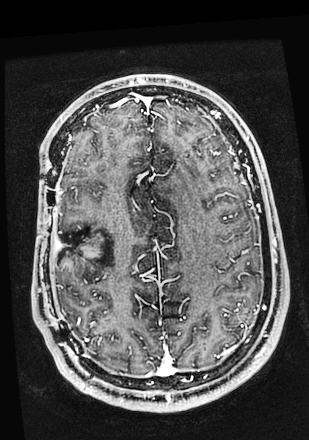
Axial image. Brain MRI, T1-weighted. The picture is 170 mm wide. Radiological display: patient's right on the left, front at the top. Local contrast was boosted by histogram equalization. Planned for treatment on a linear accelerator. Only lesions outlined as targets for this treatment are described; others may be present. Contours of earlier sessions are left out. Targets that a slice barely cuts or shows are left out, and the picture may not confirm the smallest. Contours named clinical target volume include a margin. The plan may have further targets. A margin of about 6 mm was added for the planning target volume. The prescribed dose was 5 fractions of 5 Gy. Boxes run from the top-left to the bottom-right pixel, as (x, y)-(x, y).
A tumor in the right frontoparietal region measures 28 x 17 mm; position: box (59, 238)-(102, 275).
{"targets": "1", "target": "tumor in the right frontoparietal region, 25 x 23 x 20 mm, 3.8 mL"}